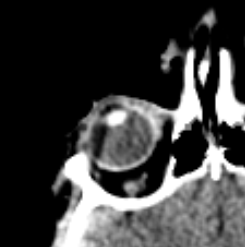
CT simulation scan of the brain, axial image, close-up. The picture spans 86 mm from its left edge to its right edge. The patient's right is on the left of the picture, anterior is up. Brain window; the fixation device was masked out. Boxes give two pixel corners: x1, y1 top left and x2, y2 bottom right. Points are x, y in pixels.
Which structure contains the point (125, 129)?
The right eye.
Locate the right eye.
box x1=87 y1=93 x2=163 y2=168
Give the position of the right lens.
box x1=108 y1=106 x2=134 y2=120